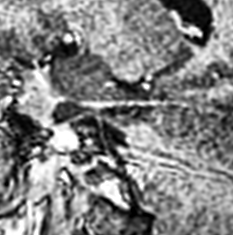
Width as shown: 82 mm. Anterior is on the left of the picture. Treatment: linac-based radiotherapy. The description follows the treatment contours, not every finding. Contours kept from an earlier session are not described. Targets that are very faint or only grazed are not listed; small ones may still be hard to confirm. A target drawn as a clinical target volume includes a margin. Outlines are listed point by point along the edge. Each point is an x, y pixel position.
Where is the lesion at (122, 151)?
In the right internal auditory canal, a lesion of 8 x 5 mm.
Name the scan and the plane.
T1-weighted MRI of the head, sagittal image, close-up.